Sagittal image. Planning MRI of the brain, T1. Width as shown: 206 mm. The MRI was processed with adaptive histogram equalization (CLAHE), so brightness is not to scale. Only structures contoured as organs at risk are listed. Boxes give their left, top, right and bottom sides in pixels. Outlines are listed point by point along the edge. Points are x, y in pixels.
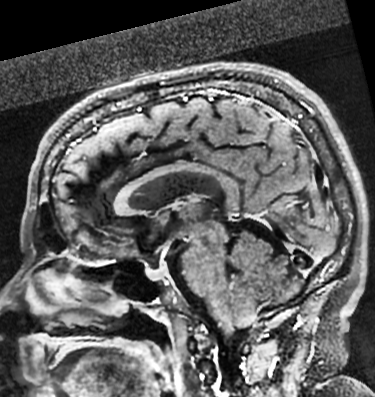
Position of the optic chiasm: outline (157, 252) (159, 252) (159, 255) (154, 260) (152, 259). The brainstem is at box left=181, top=227, right=234, bottom=329.